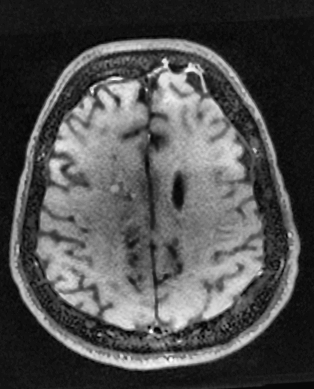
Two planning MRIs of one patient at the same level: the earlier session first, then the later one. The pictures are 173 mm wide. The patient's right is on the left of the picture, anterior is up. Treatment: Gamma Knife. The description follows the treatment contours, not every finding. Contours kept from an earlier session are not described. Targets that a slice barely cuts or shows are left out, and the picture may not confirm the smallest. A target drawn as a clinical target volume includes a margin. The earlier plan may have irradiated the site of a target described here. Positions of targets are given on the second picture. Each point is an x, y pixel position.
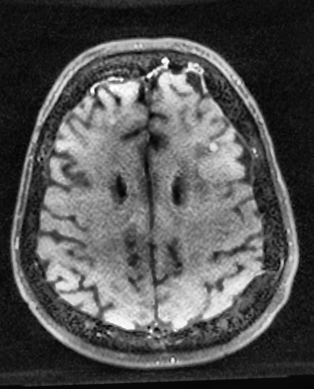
- On the later scan a metastasis in the right frontal lobe was outlined as a new target, 4 mm, position (112, 123); the earlier plan had no target here.
- On the later scan a metastasis in the left frontal lobe was outlined as a new target, 3 mm, position (213, 148); the earlier plan had no target here.